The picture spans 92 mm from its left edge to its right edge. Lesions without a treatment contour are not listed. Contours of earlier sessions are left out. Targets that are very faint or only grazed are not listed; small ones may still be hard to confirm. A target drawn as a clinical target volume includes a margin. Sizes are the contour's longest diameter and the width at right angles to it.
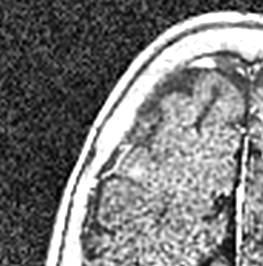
Transverse image, close-up. T1-weighted brain MRI for radiotherapy planning. There is a metastasis on the right, 6 x 5 mm.